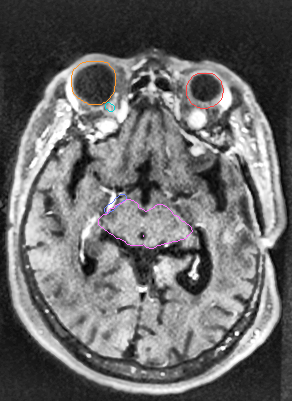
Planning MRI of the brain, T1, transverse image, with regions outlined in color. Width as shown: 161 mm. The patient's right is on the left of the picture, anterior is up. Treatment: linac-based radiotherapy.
- Cyan: the right optic nerve.
- Blue: the right optic tract.
- Red: the left eye.
- Magenta: the brainstem.
- Orange: the right eye.